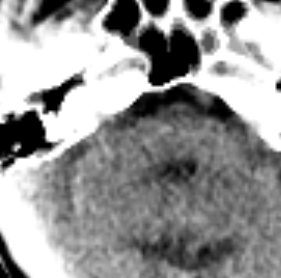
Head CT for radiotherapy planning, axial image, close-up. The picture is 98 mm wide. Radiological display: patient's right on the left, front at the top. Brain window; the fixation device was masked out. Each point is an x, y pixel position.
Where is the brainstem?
(179, 126)